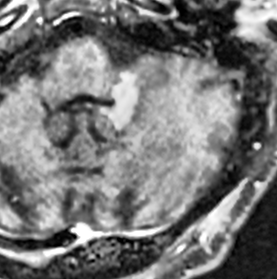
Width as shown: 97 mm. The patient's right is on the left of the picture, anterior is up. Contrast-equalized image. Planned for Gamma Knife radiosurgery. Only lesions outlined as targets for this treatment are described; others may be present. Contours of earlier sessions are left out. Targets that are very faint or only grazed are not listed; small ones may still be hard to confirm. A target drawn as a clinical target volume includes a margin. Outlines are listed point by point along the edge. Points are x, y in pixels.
Transverse image, close-up. T1-weighted MRI of the head. There is a tumor in the left cerebellar hemisphere, 20 x 12 mm, at outline (121, 73) (132, 73) (134, 77) (137, 85) (137, 108) (132, 113) (132, 119) (118, 129) (100, 107) (112, 107) (115, 104) (112, 89) (121, 82).